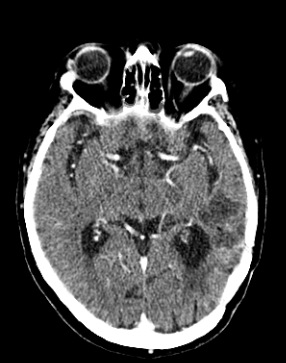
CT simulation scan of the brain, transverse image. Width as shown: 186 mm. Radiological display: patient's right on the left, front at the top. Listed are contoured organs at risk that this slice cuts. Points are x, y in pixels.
- Position of the brainstem: (156, 199).
- Right eye: (92, 62).
- Position of the left eye: (190, 65).